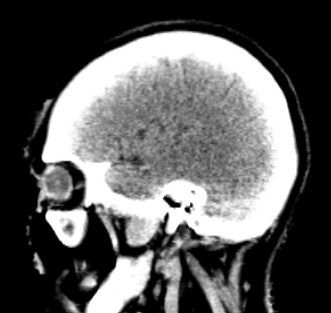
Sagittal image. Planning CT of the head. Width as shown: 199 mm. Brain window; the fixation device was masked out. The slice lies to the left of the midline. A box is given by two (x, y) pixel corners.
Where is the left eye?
box (37, 168)-(71, 198)